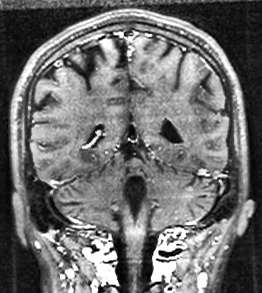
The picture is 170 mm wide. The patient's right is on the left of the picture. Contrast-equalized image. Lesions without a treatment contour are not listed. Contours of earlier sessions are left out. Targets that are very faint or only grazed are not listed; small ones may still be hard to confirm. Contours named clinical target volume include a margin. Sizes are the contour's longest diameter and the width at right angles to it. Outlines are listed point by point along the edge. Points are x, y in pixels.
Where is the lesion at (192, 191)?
A metastasis of 5 mm lies in the left cerebellar hemisphere.
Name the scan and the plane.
T1-weighted brain MRI for radiotherapy planning; coronal slice.